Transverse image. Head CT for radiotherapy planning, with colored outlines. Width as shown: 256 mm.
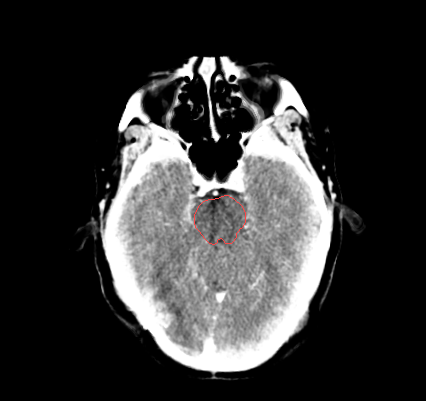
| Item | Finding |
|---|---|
| Red | the brainstem |